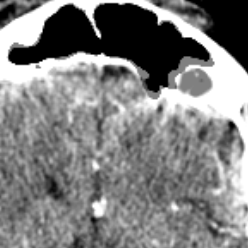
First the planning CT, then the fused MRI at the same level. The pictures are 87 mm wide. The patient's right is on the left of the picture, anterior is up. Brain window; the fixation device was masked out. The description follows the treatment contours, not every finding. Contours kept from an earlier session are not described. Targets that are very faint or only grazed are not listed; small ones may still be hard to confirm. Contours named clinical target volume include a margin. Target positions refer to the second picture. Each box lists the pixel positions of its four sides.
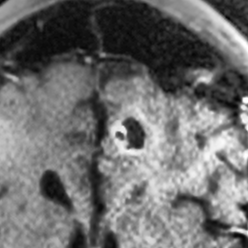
{"target": "metastasis in the left frontal lobe, 16 x 13 mm, box left=108, top=120, right=146, bottom=160"}